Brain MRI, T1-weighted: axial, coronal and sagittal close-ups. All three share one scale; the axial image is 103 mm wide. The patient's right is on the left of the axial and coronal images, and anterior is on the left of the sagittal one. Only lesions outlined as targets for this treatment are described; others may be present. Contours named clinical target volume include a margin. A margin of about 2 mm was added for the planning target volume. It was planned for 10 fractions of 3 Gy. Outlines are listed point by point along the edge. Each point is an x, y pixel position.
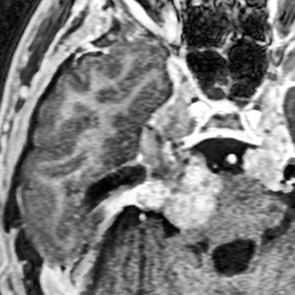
Axial: 36 mm across and 56 mm from front to back, outline (175, 68) (185, 68) (195, 76) (209, 108) (203, 126) (205, 137) (197, 148) (220, 179) (213, 213) (195, 228) (175, 226) (163, 215) (141, 211) (117, 197) (146, 172) (140, 157) (142, 135) (150, 127) (150, 117) (173, 92) (170, 74).
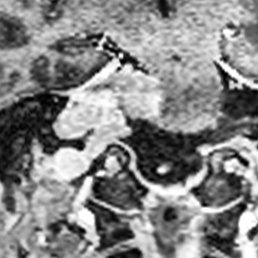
Coronal: 40 mm wide and 43 mm high, outline (123, 55) (138, 58) (167, 92) (143, 138) (147, 150) (120, 174) (89, 172) (61, 180) (51, 160) (61, 146) (55, 120) (67, 105) (66, 92).
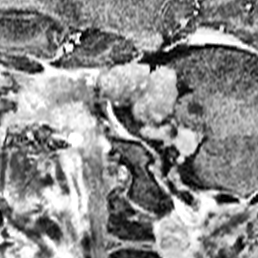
Sagittal: 65 mm from front to back and 43 mm high, outline (143, 56) (157, 56) (175, 73) (177, 119) (197, 134) (193, 156) (167, 179) (119, 150) (119, 142) (136, 134) (129, 119) (105, 119) (89, 133) (60, 136) (51, 125) (21, 116) (14, 73) (98, 70).
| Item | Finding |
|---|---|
| Target | tumor on the right, 42 x 69 x 71 mm, 34.4 mL |
| Nearby organ at risk | brainstem, touching |